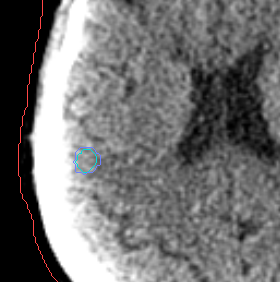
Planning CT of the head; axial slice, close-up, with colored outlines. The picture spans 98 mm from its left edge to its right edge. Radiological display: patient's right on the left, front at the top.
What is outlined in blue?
The combined planning target volume of several targets.
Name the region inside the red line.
The external contour of the head.
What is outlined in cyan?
The gross tumor volume (GTV) of a metastasis in the right parietal lobe.